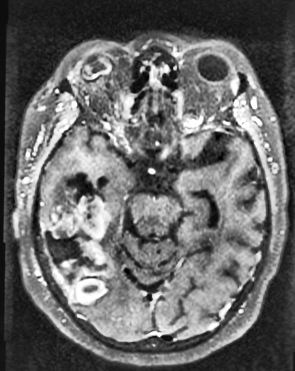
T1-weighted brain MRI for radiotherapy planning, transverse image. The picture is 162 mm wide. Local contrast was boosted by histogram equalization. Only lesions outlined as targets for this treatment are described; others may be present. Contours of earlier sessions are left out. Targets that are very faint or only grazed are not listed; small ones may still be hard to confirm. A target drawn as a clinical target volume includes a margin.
Findings: There is a surgical cavity in the right temporal region, 74 x 40 mm.
Impression: Resection cavity in the right temporal region.